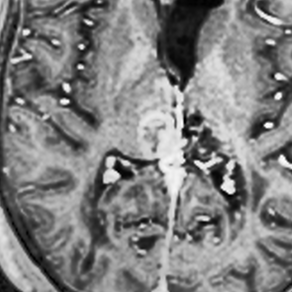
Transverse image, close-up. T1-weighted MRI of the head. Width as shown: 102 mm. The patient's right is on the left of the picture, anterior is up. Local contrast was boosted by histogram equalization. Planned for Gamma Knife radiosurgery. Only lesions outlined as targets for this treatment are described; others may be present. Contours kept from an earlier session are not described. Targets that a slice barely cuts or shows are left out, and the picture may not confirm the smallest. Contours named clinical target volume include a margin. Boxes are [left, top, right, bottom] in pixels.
Findings: There is a tumor, 21 x 18 mm, at box [139, 110, 189, 165].
Impression: Tumor.